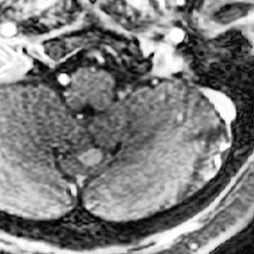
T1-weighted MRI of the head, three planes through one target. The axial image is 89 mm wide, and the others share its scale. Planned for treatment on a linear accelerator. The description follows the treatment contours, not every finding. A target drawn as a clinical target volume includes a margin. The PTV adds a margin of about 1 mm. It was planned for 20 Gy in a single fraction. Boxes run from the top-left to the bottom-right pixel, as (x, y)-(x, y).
Axial: 8 mm across and 5 mm from front to back.
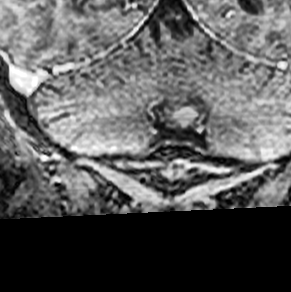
Coronal: 8 mm wide and 7 mm high.
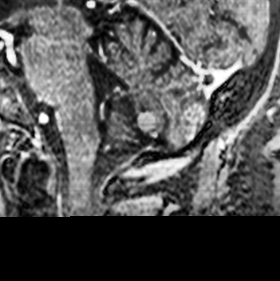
Sagittal: 6 mm from front to back and 8 mm high, box (136, 113)-(152, 136).
{"target": "metastasis in the left cerebellar hemisphere, 8 x 6 x 8 mm, 0.15 mL"}